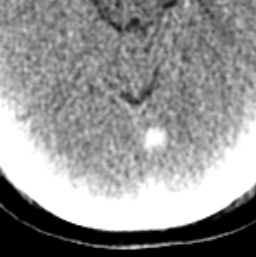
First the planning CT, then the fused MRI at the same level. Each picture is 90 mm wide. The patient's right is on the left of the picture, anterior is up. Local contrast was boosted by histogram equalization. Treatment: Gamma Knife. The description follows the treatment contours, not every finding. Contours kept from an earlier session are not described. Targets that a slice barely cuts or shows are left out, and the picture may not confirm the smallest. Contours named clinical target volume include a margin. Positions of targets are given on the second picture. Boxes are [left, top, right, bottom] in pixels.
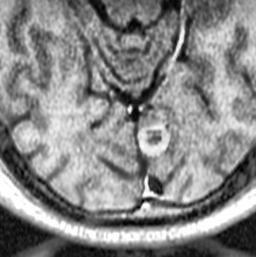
Findings: A metastasis in the left occipital lobe measures 12 x 11 mm; position: box [137, 123, 170, 151].